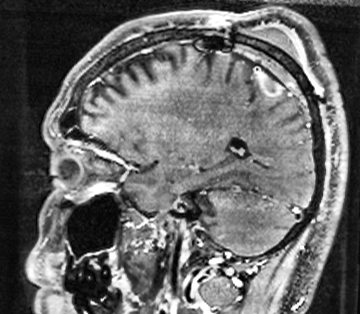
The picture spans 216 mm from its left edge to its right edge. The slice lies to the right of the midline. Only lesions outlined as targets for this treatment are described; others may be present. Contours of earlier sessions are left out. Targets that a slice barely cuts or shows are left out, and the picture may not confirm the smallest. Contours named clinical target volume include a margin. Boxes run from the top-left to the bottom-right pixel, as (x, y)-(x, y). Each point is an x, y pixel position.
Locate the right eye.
box (55, 150)-(88, 183)
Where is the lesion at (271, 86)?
A metastasis of 24 x 16 mm lies in the right parietal lobe.
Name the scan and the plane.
Planning MRI of the brain, T1, sagittal image.
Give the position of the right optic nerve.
box (93, 163)-(112, 172)